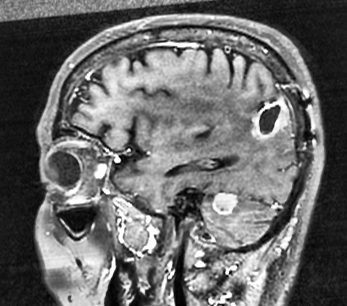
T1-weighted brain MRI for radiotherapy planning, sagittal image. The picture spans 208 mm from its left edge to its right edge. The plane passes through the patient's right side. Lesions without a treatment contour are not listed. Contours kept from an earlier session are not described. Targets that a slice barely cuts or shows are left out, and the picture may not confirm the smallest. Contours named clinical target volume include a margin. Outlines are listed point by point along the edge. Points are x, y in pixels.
{"target": "metastasis in the right cerebellar hemisphere, 16 x 14 mm, outline (219, 191) (223, 191) (224, 193) (231, 193) (237, 200) (237, 206) (231, 208) (229, 212) (225, 215) (216, 213) (211, 208) (212, 195) (218, 193)"}